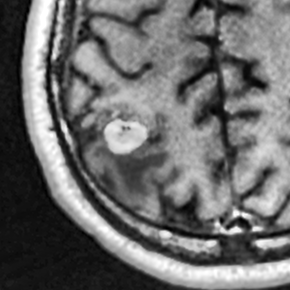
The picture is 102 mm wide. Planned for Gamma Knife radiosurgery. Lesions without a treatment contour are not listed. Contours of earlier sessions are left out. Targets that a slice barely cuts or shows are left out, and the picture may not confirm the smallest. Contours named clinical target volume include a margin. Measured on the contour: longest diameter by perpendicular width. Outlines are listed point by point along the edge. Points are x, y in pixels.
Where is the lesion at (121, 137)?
There is a metastasis in the right posterior parietal lobe, 15 x 12 mm.
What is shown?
Planning MRI of the brain, transverse image, close-up.